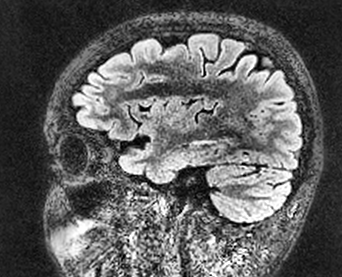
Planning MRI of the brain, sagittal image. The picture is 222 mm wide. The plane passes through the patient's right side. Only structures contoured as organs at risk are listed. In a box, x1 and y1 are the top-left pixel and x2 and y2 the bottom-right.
Position of the right eye: box x1=52 y1=135 x2=94 y2=178. Right lens: box x1=60 y1=152 x2=65 y2=164.